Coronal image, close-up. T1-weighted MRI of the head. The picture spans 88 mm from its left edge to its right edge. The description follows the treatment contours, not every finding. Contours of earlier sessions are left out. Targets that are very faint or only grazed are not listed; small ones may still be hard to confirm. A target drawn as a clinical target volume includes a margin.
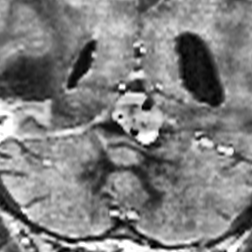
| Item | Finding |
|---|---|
| Target | metastasis in the cerebellar vermis, 20 x 16 mm |